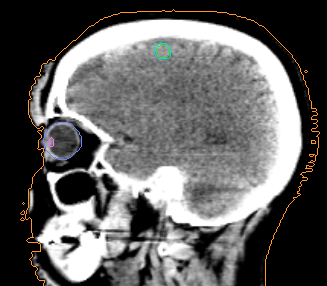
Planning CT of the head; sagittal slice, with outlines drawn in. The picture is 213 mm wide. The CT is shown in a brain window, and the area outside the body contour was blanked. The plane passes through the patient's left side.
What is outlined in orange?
The external contour of the head.
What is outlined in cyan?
The planning target volume (PTV).
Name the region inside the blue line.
The left eye.
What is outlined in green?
The gross tumor volume (GTV) of a metastasis in the left frontal lobe.
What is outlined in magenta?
The left lens.